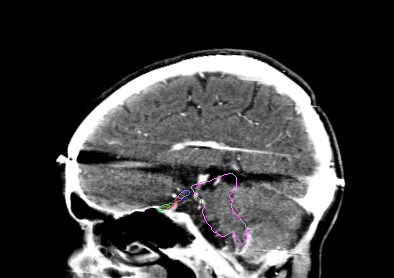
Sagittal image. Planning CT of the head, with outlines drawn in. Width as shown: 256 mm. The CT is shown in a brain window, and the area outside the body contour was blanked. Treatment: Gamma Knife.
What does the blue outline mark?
The right optic tract.
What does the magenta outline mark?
The brainstem.
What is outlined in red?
The optic chiasm.
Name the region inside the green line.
The right optic nerve.